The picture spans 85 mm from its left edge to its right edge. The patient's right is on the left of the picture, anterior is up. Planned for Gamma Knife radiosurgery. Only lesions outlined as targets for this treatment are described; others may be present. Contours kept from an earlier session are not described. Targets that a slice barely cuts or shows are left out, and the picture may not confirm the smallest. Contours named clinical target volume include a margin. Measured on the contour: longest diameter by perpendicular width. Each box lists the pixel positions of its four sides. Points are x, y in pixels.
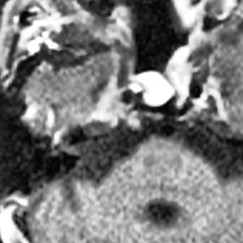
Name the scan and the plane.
Transverse image, close-up. T1-weighted MRI of the head.
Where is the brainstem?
box left=116, top=137, right=212, bottom=207
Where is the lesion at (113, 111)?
At the right skull base, a tumor of 19 x 12 mm.